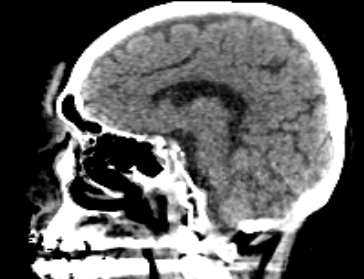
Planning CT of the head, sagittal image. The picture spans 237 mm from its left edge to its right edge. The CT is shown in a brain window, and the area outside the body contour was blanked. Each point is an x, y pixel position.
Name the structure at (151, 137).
The right optic nerve.
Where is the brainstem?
(212, 142)
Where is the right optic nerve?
(151, 137)